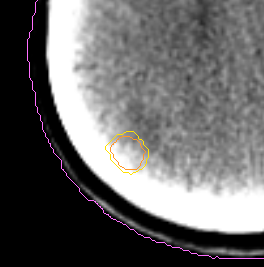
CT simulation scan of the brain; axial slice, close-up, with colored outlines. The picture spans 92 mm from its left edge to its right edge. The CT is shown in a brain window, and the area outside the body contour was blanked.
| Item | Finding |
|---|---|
| Orange | the gross tumor volume (GTV) of a metastasis in the right parietal lobe |
| Yellow | the combined planning target volume of several targets |
| Magenta | the external contour of the head |